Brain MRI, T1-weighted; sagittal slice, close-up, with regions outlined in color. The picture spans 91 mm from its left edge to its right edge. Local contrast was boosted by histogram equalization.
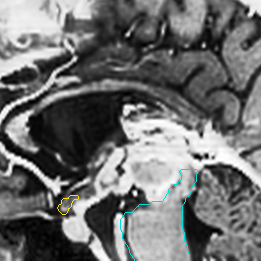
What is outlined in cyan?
The brainstem.
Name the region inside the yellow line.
The optic apparatus.